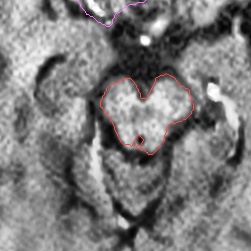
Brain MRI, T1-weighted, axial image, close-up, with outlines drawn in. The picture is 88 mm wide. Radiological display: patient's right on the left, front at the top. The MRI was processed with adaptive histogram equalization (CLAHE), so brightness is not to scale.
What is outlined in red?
The brainstem.
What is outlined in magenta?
The brain.